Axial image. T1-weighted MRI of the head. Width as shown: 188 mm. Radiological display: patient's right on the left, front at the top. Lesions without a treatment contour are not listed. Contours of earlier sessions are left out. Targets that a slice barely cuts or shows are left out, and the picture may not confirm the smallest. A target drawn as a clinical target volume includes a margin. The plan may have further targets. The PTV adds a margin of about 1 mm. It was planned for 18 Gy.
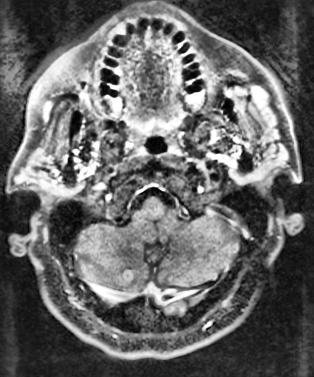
A metastasis in the right cerebellar hemisphere measures 8 x 7 mm.
{"targets": "1", "target": "metastasis in the right cerebellar hemisphere, 7 x 7 x 5 mm, 0.14 mL"}